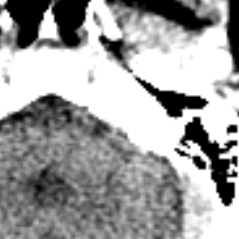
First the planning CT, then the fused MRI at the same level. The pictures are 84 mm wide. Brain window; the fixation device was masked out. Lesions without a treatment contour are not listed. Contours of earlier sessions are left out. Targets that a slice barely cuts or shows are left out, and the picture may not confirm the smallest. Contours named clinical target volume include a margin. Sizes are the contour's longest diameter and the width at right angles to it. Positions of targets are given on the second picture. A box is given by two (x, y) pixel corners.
The brainstem is at box (7, 101)-(107, 167).
The left cochlea is at box (143, 104)-(164, 114).
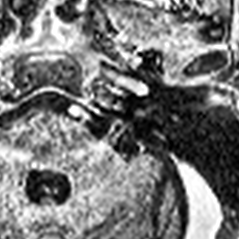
A lesion in the left internal auditory canal, 20 x 8 mm: box (109, 112)-(154, 149).